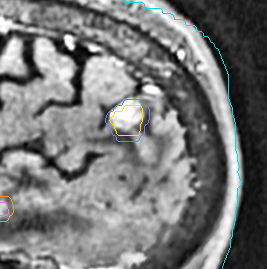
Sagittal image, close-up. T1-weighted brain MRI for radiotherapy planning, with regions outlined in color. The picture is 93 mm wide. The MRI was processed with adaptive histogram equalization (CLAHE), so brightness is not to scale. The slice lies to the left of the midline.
- Yellow: the gross tumor volume (GTV) of a metastasis in the left parietal lobe.
- Blue: the planning target volume (PTV).
- Magenta: the gross tumor volume (GTV) of a metastasis in the left temporal lobe.
- Orange: the planning target volume (PTV).
- Cyan: the external contour of the head.